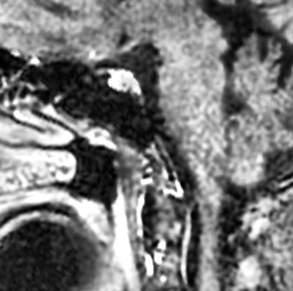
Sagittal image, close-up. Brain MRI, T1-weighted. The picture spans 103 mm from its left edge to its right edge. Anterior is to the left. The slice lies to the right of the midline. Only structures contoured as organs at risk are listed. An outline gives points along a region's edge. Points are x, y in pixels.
Brainstem: outline (183, 27) (216, 27) (231, 48) (221, 72) (225, 156) (213, 191) (196, 184) (186, 155) (157, 116) (158, 68) (144, 42). Position of the optic chiasm: outline (123, 53) (129, 53) (130, 54) (130, 58) (127, 61) (122, 59) (119, 62) (114, 62) (112, 65) (104, 65) (103, 64) (103, 62) (105, 62) (108, 59) (115, 59). Right optic tract: outline (131, 50) (136, 50) (137, 53) (133, 54) (132, 56) (128, 56) (128, 53).